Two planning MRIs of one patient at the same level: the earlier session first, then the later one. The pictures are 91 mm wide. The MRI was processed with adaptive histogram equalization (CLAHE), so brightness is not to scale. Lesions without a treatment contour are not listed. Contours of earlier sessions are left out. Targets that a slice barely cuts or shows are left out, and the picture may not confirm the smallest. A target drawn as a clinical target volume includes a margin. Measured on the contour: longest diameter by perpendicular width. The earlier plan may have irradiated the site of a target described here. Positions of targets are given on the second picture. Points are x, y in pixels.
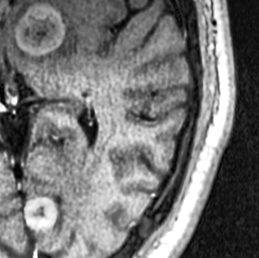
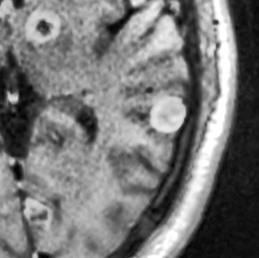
New target on the later scan: a metastasis in the left posterior temporal lobe, 14 x 12 mm, position (167, 115). The earlier plan had no target at this site.